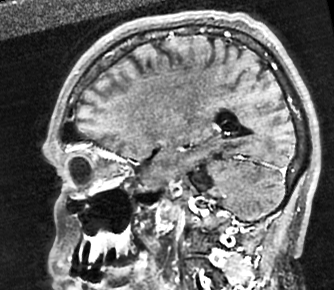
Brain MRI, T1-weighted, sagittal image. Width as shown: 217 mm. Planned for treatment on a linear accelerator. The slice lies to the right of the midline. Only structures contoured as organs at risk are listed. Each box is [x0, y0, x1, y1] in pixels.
Right eye: box [59, 155, 94, 191]. Right optic nerve: box [105, 167, 121, 174].